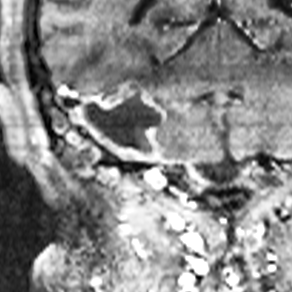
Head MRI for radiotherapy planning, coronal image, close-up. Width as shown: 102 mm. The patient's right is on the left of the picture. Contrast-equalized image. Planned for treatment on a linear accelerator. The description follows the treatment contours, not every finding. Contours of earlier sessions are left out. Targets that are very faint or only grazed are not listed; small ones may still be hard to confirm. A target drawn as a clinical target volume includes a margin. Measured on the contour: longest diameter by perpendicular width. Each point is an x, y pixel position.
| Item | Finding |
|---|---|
| Target | clinical target volume around a surgical cavity in the right cerebellar hemisphere, 38 x 25 mm, (127, 121) |